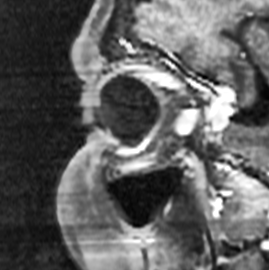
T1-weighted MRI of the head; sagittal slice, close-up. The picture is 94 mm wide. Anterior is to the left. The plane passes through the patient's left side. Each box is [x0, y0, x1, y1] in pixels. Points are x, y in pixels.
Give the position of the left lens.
box [100, 99, 113, 125]
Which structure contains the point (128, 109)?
The left eye.
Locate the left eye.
box [95, 71, 162, 145]